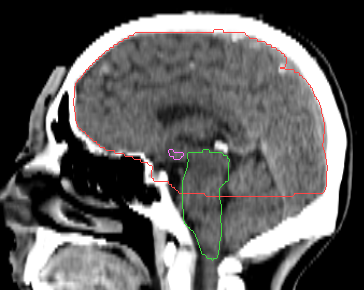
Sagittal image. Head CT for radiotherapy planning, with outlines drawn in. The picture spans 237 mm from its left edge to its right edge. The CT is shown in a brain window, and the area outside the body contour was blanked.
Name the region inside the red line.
The brain.
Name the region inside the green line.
The brainstem.
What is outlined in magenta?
The optic chiasm.